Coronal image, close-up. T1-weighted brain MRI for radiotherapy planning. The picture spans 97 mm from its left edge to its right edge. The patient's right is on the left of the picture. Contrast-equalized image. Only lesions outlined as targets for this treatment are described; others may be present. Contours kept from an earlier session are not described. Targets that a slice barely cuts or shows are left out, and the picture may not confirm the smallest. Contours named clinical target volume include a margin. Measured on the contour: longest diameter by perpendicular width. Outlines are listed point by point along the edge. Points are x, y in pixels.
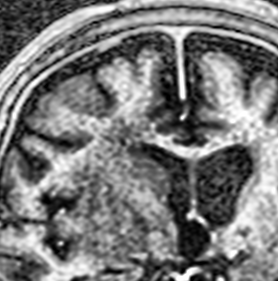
- A clinical target volume on the right, 45 x 40 mm: outline 108,123 156,125 156,145 134,151 158,163 166,181 166,209 173,217 168,238 104,238 70,214 81,194 63,174 66,159 90,146.